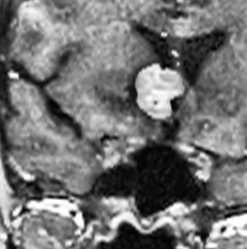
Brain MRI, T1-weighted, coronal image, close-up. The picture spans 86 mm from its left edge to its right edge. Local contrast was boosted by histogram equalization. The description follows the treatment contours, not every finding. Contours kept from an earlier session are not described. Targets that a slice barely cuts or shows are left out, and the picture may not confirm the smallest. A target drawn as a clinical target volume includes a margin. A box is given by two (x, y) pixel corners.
- A metastasis in the corpus callosum, 20 x 18 mm: box (135, 64)-(189, 117).